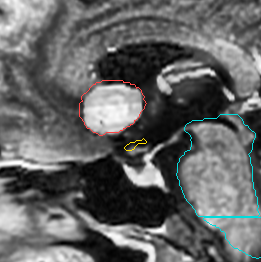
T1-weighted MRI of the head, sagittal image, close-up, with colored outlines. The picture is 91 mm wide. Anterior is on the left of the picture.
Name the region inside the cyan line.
The brainstem.
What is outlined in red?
The gross tumor volume (GTV) of a metastasis in the corpus callosum.
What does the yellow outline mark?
The optic chiasm.